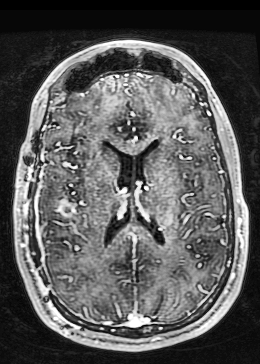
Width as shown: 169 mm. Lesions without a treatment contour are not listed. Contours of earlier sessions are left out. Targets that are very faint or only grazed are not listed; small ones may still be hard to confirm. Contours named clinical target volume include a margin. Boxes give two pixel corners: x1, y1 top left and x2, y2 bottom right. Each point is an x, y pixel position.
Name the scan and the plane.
T1-weighted brain MRI for radiotherapy planning; transverse slice.
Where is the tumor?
A tumor in the right frontoparietal region measures 40 x 25 mm; position: box x1=36 y1=175 x2=83 y2=227.